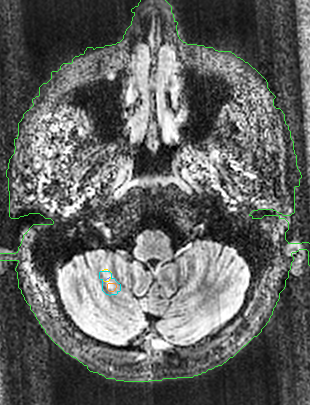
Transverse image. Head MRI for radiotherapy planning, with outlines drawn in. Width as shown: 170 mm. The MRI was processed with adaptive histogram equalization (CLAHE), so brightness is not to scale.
{"orange": "the gross tumor volume (GTV) of a metastasis in the right cerebellar hemisphere", "blue": "the planning target volume (PTV)", "yellow": "the planning target volume (PTV)", "cyan": "the combined planning target volume of several targets", "green": "the external contour of the head"}